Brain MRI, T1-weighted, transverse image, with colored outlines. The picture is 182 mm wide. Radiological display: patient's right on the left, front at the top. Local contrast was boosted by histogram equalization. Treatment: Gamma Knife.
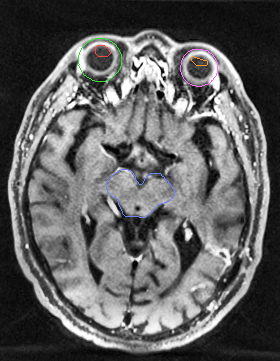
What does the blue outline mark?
The brainstem.
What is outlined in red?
The right lens.
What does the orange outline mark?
The left lens.
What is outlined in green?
The right eye.
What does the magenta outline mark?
The left eye.